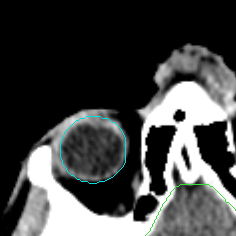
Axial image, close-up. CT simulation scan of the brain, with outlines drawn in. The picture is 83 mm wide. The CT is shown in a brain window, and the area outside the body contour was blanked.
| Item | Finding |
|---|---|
| Green | the brain |
| Cyan | the right eye |